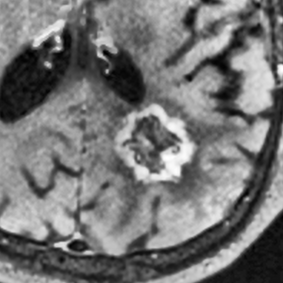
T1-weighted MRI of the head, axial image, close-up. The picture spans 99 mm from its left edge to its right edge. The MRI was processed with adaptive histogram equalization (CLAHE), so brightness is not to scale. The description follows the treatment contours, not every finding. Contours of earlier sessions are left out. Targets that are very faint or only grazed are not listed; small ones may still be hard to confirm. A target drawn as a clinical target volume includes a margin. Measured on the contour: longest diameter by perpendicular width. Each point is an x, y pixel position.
{"target": "metastasis in the left periventricular region, 29 x 25 mm, (158, 145)"}